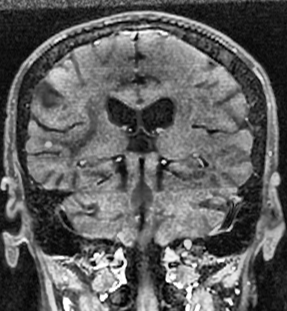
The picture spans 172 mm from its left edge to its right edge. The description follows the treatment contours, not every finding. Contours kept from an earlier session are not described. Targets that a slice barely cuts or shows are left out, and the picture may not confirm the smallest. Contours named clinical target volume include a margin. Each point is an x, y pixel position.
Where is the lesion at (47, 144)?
In the right temporal lobe, a metastasis of 3 mm.
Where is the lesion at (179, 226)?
A metastasis of 3 mm lies in the left cerebellar hemisphere.
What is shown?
Head MRI for radiotherapy planning, coronal image.